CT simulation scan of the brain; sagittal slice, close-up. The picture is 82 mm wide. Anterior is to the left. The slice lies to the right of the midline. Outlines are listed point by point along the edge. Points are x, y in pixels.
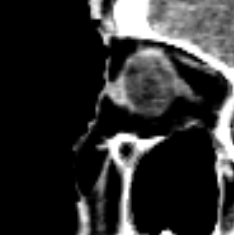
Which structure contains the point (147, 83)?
The right eye.
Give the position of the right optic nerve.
outline (180, 79) (186, 79) (192, 85) (199, 99) (185, 99) (179, 95) (181, 89) (177, 87)
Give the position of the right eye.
outline (137, 52) (158, 52) (178, 74) (178, 96) (157, 115) (132, 112) (115, 93) (120, 66)